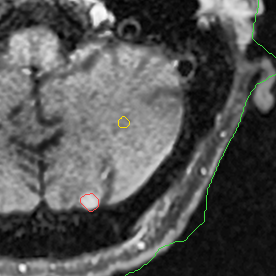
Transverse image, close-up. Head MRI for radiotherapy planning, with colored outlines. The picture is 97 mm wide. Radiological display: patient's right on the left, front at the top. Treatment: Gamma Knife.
{"yellow": "the prescription isodose surface of an earlier Gamma Knife session (20 Gy, 85% line)", "red": "the gross tumor volume (GTV) of a metastasis in the left cerebellar hemisphere", "green": "the external contour of the head"}